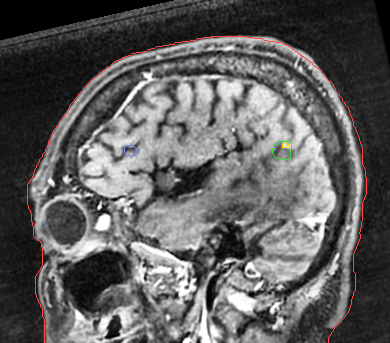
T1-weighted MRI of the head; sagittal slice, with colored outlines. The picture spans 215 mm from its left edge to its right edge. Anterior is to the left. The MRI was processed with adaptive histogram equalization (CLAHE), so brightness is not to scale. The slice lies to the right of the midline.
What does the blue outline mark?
A prescription isodose surface of an earlier Gamma Knife session.
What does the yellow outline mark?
The gross tumor volume (GTV) of a metastasis in the right temporo-occipital region.
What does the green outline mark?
A prescription isodose surface of an earlier Gamma Knife session.
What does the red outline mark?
The external contour of the head.